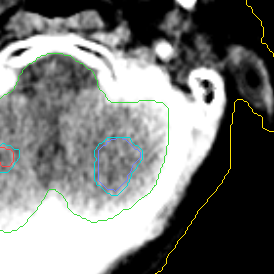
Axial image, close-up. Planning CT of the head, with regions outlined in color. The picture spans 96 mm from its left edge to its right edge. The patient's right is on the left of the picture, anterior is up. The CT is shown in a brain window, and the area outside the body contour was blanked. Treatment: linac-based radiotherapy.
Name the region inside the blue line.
The gross tumor volume (GTV) of a metastasis in the left cerebellar hemisphere.
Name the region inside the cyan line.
The planning target volume (PTV).
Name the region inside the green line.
The brain.
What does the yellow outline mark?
The external contour of the head.
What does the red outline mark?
The gross tumor volume (GTV) of a metastasis in the right cerebellar hemisphere.